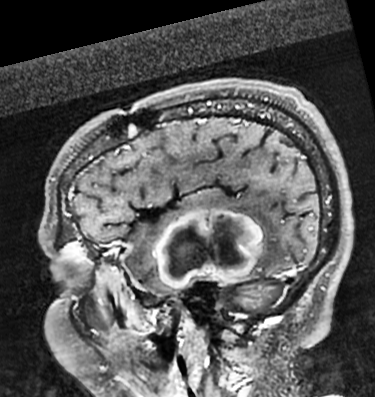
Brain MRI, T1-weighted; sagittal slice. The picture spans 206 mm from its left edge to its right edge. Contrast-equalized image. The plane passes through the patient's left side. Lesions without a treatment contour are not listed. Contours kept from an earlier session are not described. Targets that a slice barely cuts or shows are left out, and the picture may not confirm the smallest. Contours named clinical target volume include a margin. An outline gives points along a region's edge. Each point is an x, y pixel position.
- A clinical target volume in the left temporal lobe, 63 x 47 mm: outline 204,210 250,219 263,233 264,252 255,272 239,285 224,289 197,283 171,291 159,280 154,248 171,223.